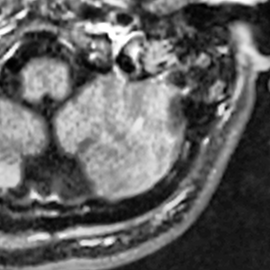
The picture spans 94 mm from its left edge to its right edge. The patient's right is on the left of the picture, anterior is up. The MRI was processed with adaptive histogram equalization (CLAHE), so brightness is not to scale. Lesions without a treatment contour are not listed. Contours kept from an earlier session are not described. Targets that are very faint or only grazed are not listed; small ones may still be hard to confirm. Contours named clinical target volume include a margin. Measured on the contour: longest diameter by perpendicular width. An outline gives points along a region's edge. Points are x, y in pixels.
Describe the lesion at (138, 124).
In the left cerebellar hemisphere, a metastasis of 7 x 5 mm.
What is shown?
T1-weighted MRI of the head; transverse slice, close-up.